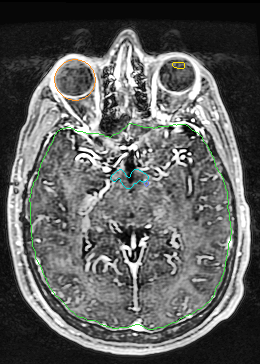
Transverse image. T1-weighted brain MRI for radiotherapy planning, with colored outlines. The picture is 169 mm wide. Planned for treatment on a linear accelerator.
- Cyan: the optic chiasm.
- Orange: the right eye.
- Blue: the left optic tract.
- Green: the brain.
- Yellow: the left lens.